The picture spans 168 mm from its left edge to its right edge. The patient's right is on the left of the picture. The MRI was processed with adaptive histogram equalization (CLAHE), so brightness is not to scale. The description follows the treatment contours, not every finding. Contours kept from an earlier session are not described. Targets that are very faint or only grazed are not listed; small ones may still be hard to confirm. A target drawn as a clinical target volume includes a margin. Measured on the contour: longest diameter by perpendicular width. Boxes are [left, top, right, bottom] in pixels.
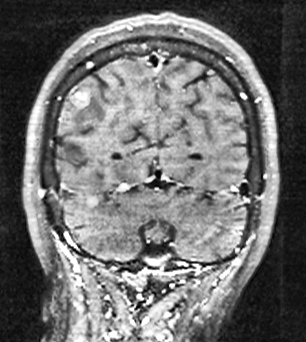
- T1-weighted brain MRI for radiotherapy planning; coronal slice.
- There is a metastasis in the right parietal lobe, 12 x 6 mm, at box [69, 92, 91, 102]; box [73, 103, 89, 112].
- There is a metastasis in the right cerebellar hemisphere, 8 mm, at box [88, 199, 99, 212].